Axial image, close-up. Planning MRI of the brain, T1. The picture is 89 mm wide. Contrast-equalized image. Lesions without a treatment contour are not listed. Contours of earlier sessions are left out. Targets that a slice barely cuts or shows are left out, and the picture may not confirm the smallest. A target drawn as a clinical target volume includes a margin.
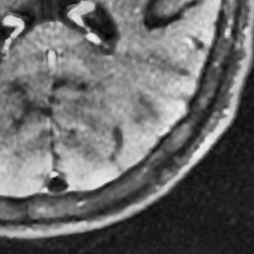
A metastasis of 13 x 6 mm lies in the left occipital lobe.